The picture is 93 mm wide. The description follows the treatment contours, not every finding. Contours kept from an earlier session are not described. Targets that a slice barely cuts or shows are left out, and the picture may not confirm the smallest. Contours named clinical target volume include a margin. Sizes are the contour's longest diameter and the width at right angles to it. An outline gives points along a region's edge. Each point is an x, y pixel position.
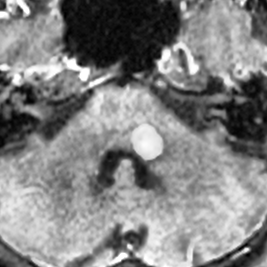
{"study": "Brain MRI, T1-weighted, transverse image, close-up", "target": "metastasis in the left posterior fossa, 14 x 10 mm, outline 144,121 152,121 165,138 165,148 157,159 146,158 137,149 133,138 133,132"}